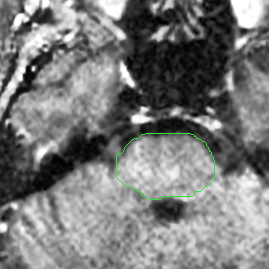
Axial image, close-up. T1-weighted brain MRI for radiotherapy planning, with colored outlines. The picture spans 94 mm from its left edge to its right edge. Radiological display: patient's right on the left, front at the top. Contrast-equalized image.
{"green": "the brainstem"}